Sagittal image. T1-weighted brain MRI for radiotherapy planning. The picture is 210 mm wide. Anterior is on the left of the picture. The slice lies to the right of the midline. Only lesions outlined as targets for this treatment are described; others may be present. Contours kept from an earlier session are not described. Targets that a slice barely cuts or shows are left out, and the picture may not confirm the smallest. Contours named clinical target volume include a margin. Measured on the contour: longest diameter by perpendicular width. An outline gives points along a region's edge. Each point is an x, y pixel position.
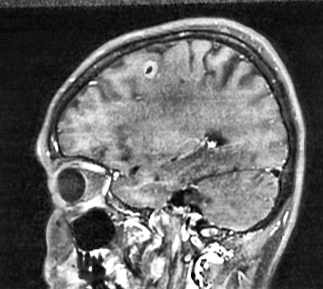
A metastasis of 12 x 9 mm lies in the right frontal lobe. Position of the right eye: outline 63,168 77,170 87,183 82,201 70,207 57,204 49,194 50,179.